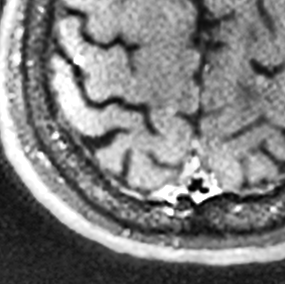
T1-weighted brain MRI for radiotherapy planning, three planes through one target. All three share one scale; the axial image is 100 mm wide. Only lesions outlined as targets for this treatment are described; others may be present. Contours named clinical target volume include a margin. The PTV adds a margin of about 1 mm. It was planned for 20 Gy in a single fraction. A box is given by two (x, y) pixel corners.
Axial: 3 mm across and 3 mm from front to back, box (166, 107)-(175, 116).
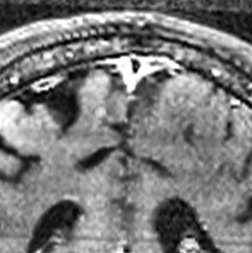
Coronal: 3 mm wide and 3 mm high, box (95, 111)-(104, 120).
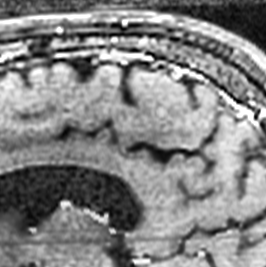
Sagittal: 3 mm from front to back and 3 mm high, box (159, 111)-(168, 120).
- The metastasis in the right frontal lobe measures 3 mm from side to side, 3 mm from front to back and 3 mm in height, with a volume of 0.018 mL.